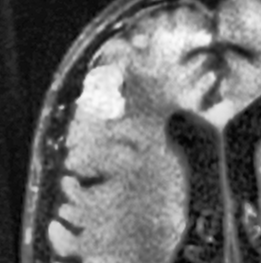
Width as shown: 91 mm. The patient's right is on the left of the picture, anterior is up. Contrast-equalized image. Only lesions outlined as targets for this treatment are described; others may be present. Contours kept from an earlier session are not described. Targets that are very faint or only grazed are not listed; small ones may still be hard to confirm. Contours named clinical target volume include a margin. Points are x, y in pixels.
- T1-weighted brain MRI for radiotherapy planning, axial image, close-up.
- A metastasis in the right frontal lobe, 19 x 17 mm: (104, 95).